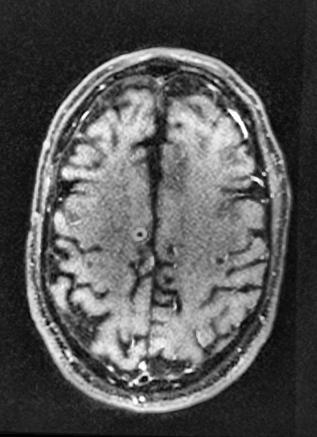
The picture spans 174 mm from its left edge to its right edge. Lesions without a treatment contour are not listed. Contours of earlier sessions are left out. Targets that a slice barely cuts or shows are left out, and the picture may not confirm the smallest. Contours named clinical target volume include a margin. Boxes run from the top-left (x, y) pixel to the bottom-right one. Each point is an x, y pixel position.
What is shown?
T1-weighted brain MRI for radiotherapy planning, axial image.
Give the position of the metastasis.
There is a metastasis on the right, 8 mm, at box (131, 228) to (145, 242).